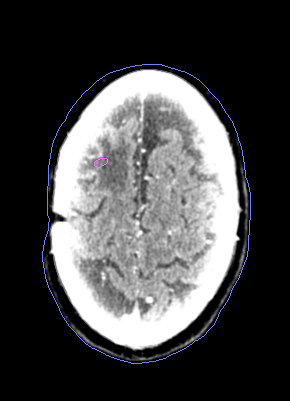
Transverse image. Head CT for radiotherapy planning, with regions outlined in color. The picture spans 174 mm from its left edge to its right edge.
- Magenta: the gross tumor volume (GTV) of a metastasis in the right frontal lobe.
- Blue: the external contour of the head.